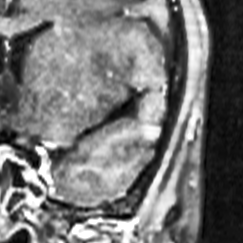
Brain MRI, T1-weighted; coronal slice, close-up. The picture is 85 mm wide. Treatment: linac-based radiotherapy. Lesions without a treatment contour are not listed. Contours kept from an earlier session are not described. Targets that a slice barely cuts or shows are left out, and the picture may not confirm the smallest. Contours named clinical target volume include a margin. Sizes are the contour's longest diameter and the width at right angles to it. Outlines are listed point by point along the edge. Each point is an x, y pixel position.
- A metastasis of 6 mm lies in the left temporal lobe.
- Position of the optic chiasm: outline (15, 139) (26, 139) (30, 142) (30, 147) (26, 147) (20, 142) (16, 142).